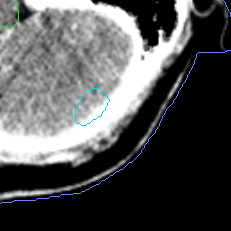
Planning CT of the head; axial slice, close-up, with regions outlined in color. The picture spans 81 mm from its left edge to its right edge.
- Cyan: the gross tumor volume (GTV) of a metastasis in the left cerebellar hemisphere.
- Green: the brainstem.
- Blue: the external contour of the head.